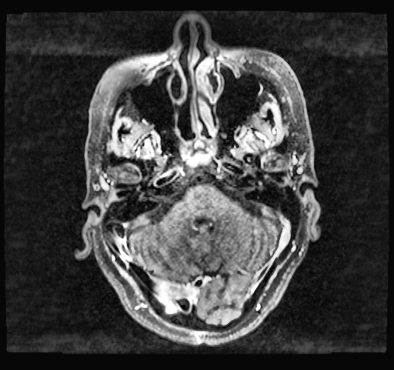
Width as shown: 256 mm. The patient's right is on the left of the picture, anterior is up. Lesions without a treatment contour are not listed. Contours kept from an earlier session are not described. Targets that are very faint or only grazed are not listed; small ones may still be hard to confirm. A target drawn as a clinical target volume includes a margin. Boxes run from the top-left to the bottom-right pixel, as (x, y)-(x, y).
{"study": "T1-weighted brain MRI for radiotherapy planning, axial image", "target": "metastasis in the left cerebellar hemisphere, 3 mm, box (254, 229)-(258, 234)"}